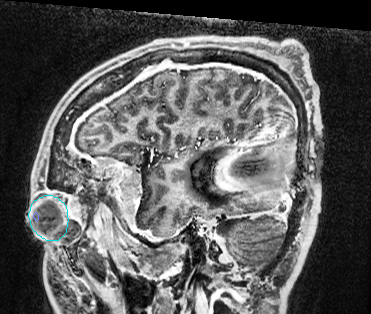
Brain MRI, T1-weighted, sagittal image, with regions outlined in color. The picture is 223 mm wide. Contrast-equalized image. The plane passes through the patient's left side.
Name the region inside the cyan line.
The left eye.
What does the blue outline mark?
The left lens.